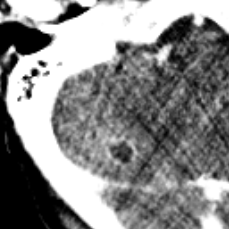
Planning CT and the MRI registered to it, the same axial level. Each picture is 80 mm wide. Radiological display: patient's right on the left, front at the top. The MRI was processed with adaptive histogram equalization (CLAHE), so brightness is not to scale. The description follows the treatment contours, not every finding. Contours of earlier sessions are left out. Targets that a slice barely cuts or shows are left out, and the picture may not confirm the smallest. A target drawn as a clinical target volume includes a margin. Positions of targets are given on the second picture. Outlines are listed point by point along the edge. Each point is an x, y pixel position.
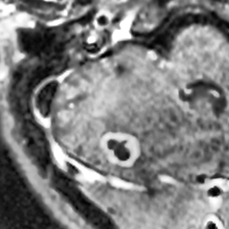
{"target": "metastasis in the right cerebellar hemisphere, 15 x 12 mm, outline 107,132 125,133 135,139 139,146 139,156 131,166 124,167 109,161 98,144 98,139"}